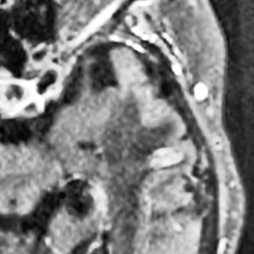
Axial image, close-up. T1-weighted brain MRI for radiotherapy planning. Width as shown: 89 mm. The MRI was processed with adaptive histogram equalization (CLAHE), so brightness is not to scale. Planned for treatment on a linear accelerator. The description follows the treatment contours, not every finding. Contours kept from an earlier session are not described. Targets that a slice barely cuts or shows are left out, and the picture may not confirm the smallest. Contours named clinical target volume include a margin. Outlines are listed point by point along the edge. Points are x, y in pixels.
There is a metastasis in the left temporal lobe, 14 x 10 mm, at outline (177, 144) (185, 152) (187, 159) (180, 164) (156, 171) (151, 166) (149, 153) (155, 148).